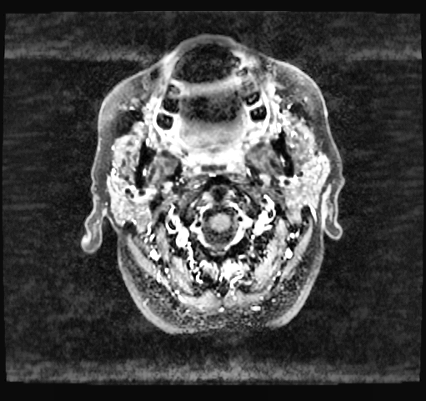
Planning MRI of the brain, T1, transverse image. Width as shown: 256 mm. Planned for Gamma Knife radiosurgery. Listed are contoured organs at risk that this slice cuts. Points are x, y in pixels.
Position of the spinal cord: (219, 222).